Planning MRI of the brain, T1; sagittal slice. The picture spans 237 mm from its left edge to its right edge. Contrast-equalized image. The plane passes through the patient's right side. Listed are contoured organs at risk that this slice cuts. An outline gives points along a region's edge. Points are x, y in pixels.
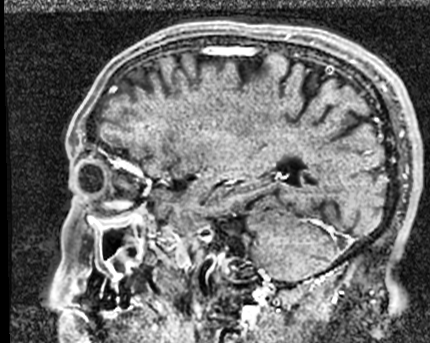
{"right eye": "outline 85,153 102,157 112,170 111,188 99,200 82,201 65,184 67,166", "right optic nerve": "outline 115,178 120,178 124,181 129,182 131,187 120,187 116,184"}